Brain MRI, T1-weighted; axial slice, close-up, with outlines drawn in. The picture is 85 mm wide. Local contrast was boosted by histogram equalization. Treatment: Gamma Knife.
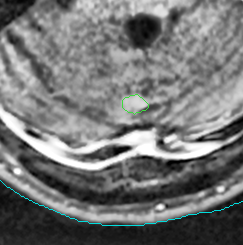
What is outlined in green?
The gross tumor volume (GTV) of a metastasis in the cerebellar vermis.
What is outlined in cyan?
The external contour of the head.